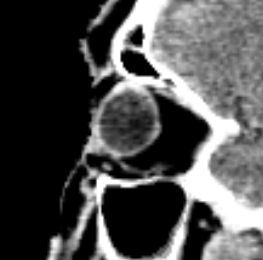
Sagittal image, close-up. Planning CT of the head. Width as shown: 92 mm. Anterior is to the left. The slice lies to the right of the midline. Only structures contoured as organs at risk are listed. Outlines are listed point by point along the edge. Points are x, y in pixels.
The right eye is at outline 122,89 154,98 165,116 158,142 135,157 114,154 95,135 100,103.